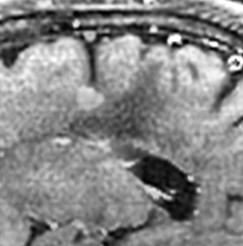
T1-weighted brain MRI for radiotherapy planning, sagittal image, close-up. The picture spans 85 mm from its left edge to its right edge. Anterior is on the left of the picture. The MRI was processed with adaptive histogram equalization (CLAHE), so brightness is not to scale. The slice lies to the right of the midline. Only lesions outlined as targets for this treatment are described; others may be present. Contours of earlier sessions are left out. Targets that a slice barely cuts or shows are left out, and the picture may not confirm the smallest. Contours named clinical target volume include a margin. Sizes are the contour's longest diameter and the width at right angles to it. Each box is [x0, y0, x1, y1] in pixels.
A metastasis in the right frontal lobe measures 10 x 8 mm; position: box [78, 90, 104, 111].